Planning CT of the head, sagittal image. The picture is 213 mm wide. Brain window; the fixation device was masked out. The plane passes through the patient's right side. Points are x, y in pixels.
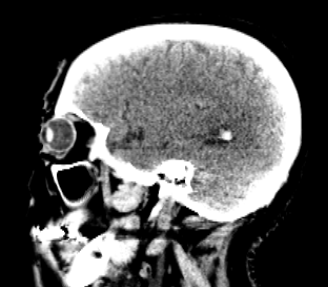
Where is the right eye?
(58, 135)
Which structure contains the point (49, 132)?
The right lens.
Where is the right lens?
(49, 132)